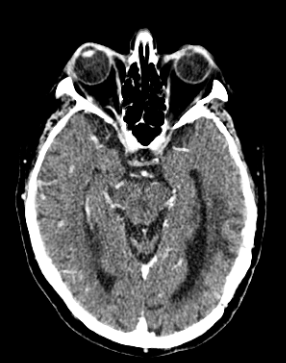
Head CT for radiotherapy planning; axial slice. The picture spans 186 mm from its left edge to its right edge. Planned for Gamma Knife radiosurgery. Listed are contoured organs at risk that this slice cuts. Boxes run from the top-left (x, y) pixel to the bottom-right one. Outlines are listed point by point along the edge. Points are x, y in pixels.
- Position of the brainstem: box (110, 181) to (172, 227).
- Position of the left eye: box (172, 47) to (209, 84).
- Left optic nerve: outline 186,95 189,95 189,99 186,104 186,106 181,111 181,108 183,106 182,104 183,103 183,101.
- Position of the right eye: box (71, 41) to (114, 85).
- The right lens is at box (87, 44) to (98, 56).
- The right optic nerve appears in 2 pieces: outline 96,91 101,94 103,99 110,107 109,110 105,110 104,106 97,98; box (107, 111) to (114, 115).